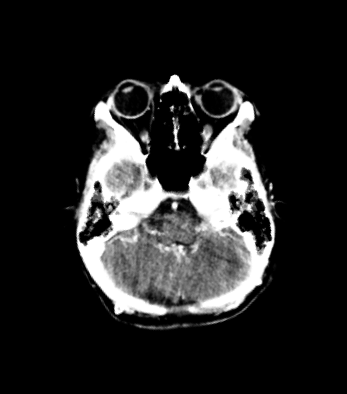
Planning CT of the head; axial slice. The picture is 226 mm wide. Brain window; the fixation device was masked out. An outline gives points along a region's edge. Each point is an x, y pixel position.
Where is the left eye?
outline (215, 78) (231, 83) (241, 96) (237, 114) (224, 124) (203, 119) (194, 102) (201, 86)
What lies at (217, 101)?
The left eye.
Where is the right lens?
outline (128, 85) (135, 85) (135, 89) (130, 92) (123, 92) (123, 89)
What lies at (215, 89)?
The left lens.